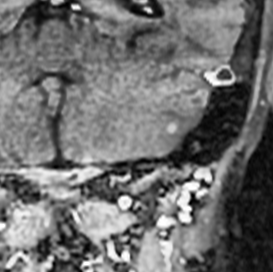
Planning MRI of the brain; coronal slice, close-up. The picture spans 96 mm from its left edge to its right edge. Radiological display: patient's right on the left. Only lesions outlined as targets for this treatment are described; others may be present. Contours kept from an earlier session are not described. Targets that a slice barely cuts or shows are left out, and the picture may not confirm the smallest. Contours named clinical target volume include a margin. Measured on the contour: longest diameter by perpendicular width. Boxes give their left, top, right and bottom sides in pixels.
A metastasis in the left cerebellar hemisphere, 3 mm: box left=168, top=125, right=177, bottom=133.